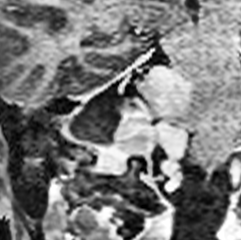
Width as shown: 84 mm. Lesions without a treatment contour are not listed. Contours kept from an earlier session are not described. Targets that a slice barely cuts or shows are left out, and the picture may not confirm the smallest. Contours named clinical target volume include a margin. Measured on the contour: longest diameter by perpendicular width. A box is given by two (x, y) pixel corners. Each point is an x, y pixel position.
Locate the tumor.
There is a tumor on the right, 42 x 30 mm, at box (103, 65)-(193, 184).
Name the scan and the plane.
Brain MRI, T1-weighted, coronal image, close-up.